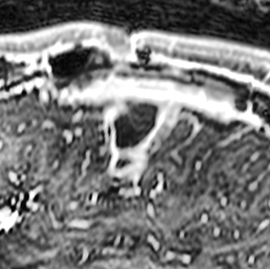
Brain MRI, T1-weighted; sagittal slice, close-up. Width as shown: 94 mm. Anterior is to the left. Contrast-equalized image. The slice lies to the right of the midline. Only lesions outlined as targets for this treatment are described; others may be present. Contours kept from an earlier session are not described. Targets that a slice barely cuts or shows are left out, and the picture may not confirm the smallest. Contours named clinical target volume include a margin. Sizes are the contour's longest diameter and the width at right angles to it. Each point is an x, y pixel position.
- A tumor in the right frontoparietal region measures 44 x 35 mm; position: (132, 144).